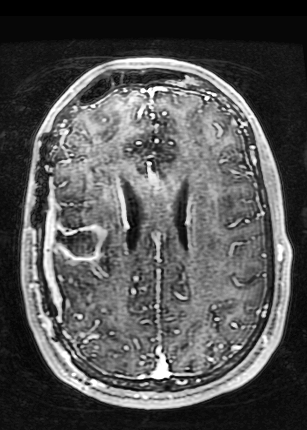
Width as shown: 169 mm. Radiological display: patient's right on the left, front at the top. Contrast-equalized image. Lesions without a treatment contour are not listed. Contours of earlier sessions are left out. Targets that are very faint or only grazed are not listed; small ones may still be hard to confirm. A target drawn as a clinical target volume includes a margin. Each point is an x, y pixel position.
Transverse image. Planning MRI of the brain, T1. There is a tumor in the right frontoparietal region, 44 x 35 mm, at (91, 248).